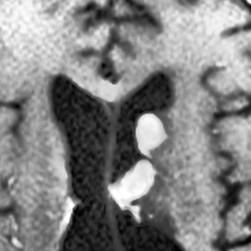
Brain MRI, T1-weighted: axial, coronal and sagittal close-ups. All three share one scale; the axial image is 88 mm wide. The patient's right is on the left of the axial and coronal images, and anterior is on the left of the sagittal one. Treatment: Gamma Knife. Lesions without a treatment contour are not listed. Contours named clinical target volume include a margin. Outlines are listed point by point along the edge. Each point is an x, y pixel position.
Axial: 10 mm across and 14 mm from front to back.
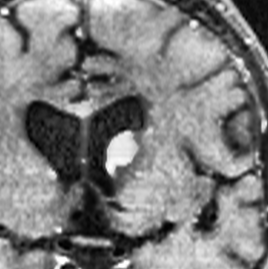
Coronal: 10 mm wide and 16 mm high.
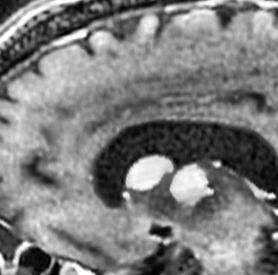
Sagittal: 17 mm from front to back and 12 mm high (largest piece), outline (128, 191) (128, 196) (124, 196) (123, 194); outline (147, 156) (161, 156) (172, 162) (174, 167) (170, 171) (165, 171) (159, 181) (146, 191) (140, 188) (133, 190) (126, 183) (128, 174) (140, 159) (145, 159).
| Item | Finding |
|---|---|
| Target | tumor in or next to the ventricles, 10 x 18 x 16 mm, 0.86 mL |